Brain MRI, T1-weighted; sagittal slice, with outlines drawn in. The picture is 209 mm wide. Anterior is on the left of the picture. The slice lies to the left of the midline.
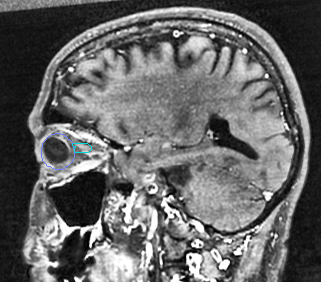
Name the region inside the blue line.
The left eye.
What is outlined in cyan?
The left optic nerve.